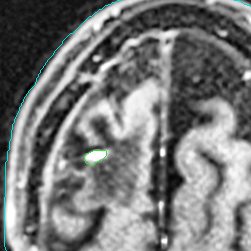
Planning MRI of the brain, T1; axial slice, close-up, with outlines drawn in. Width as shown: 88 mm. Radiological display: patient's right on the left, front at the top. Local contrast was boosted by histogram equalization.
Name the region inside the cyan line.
The external contour of the head.
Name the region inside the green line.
The gross tumor volume (GTV) of a metastasis in the right frontal lobe.